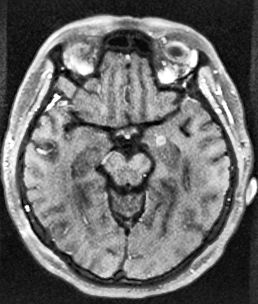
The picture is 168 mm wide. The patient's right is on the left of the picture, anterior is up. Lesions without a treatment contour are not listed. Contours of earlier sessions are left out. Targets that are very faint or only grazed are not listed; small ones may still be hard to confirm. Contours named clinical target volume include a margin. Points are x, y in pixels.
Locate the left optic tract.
(132, 129)
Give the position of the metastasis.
There is a metastasis in the left temporal lobe, 6 mm, at (160, 140).
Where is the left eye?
(175, 53)
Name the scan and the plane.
Axial image. Planning MRI of the brain.